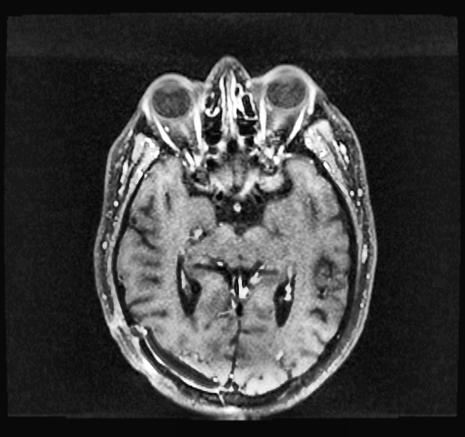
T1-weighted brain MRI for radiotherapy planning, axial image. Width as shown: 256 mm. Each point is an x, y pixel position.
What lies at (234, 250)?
The brainstem.
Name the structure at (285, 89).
The left eye.
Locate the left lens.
(286, 78)
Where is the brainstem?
(234, 250)
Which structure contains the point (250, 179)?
The left optic nerve.